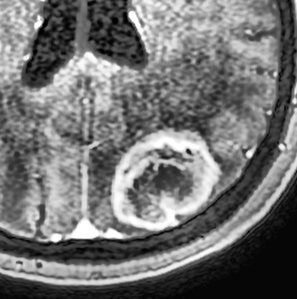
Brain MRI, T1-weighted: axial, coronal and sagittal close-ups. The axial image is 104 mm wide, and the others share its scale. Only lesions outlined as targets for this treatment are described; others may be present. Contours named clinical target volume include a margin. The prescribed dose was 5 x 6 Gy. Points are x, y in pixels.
Axial: 37 mm across and 34 mm from front to back, (168, 174).
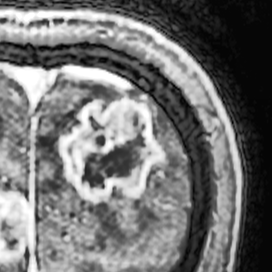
Coronal: 37 mm wide and 38 mm high, (107, 151).
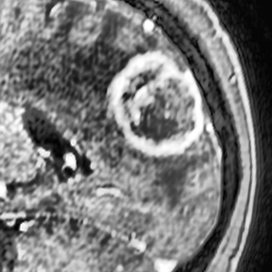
Sagittal: 33 mm from front to back and 36 mm high, (156, 104).
The metastasis in the left parietal lobe measures 38 mm from side to side, 35 mm from front to back and 38 mm in height, with a volume of 21.3 mL.